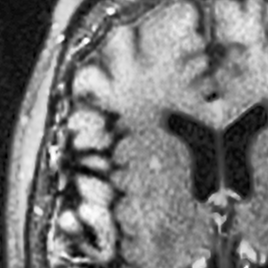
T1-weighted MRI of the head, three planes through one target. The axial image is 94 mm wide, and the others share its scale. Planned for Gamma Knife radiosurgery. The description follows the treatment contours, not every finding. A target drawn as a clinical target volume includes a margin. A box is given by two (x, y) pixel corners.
Axial: 3 mm across and 3 mm from front to back, box (151, 160)-(160, 169).
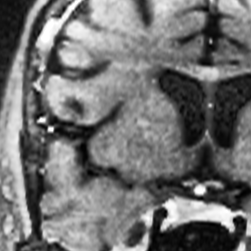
Coronal: 3 mm wide and 2 mm high, box (139, 120)-(148, 126).
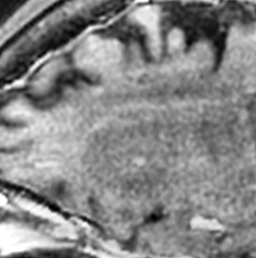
Sagittal: 4 mm from front to back and 2 mm high, box (137, 158)-(148, 165).
The metastasis in the right thalamus measures 4 mm from side to side, 4 mm from front to back and 2 mm in height, with a volume of 0.013 mL.